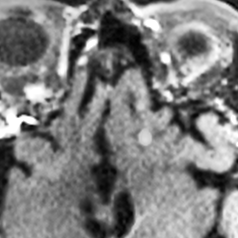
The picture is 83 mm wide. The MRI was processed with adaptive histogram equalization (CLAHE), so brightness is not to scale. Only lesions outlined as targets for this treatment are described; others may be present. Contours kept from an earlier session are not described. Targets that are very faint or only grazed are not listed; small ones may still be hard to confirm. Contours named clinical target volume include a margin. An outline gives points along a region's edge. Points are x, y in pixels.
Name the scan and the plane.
Axial image, close-up. T1-weighted brain MRI for radiotherapy planning.
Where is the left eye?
outline 185,11 205,11 220,22 221,51 209,63 179,63 167,49 171,20
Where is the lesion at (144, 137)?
A metastasis in the left frontal lobe measures 5 mm.